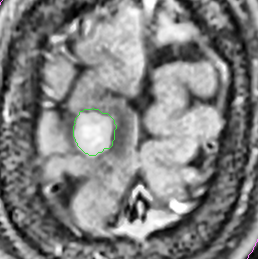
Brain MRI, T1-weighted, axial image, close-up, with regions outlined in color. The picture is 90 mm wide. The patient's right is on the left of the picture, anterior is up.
- Green: the gross tumor volume (GTV) of a metastasis in the right frontal lobe.
- Magenta: the external contour of the head.